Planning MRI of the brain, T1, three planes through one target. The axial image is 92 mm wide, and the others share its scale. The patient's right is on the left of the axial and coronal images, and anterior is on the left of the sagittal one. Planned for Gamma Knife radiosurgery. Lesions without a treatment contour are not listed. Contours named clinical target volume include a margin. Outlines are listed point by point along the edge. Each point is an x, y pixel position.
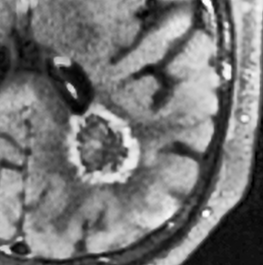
Axial: 26 mm across and 29 mm from front to back.
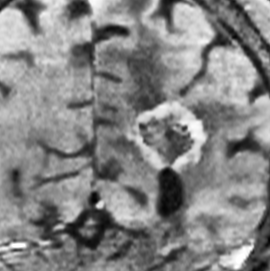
Coronal: 27 mm wide and 18 mm high (largest piece).
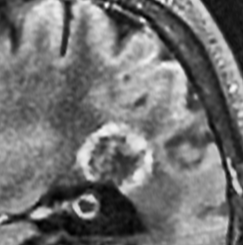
Sagittal: 28 mm from front to back and 18 mm high (largest piece), outline 116,125 139,127 150,140 158,159 151,178 78,175 81,145 96,129; outline 86,179 149,179 149,182 132,195 121,195 111,184 86,182.
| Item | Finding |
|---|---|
| Target | metastasis in the left periventricular region, 27 x 29 x 25 mm, 8.5 mL |